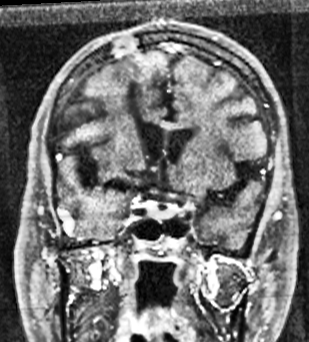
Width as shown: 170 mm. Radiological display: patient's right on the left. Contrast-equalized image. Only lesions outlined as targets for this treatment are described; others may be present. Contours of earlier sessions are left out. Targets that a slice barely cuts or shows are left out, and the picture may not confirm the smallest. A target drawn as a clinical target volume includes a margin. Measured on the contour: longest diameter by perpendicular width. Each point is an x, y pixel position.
- Planning MRI of the brain, T1, coronal image.
- There is a metastasis in the right temporal lobe, 17 x 8 mm, at (65, 216).